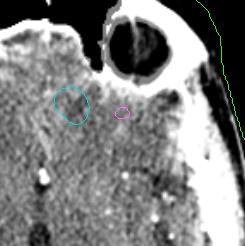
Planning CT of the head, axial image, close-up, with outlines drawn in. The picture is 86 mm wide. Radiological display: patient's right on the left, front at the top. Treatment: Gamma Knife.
- Magenta: the gross tumor volume (GTV) of a metastasis in the left frontal lobe.
- Cyan: the gross tumor volume (GTV) of a metastasis in the left frontal lobe.
- Green: the external contour of the head.